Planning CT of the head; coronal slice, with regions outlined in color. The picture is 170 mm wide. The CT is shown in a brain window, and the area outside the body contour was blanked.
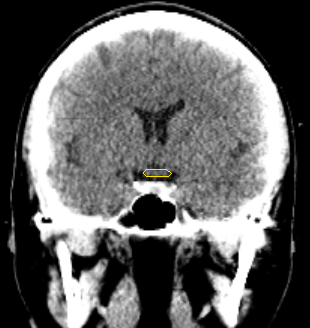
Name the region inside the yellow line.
The optic chiasm.